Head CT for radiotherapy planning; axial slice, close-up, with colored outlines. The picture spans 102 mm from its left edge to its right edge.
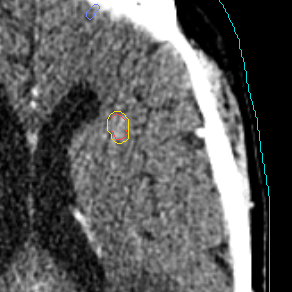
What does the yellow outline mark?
The planning target volume (PTV).
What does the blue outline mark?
The planning target volume (PTV).
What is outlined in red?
The gross tumor volume (GTV) of a metastasis in the left internal capsule.
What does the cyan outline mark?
The external contour of the head.